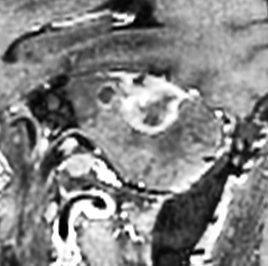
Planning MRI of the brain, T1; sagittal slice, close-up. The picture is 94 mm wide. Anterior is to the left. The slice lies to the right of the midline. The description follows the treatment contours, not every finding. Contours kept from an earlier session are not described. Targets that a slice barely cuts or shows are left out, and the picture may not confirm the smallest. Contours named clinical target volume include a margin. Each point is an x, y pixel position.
There is a clinical target volume in the right posterior fossa, 35 x 25 mm, at (150, 104).